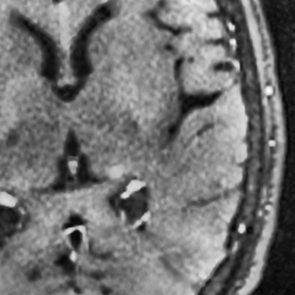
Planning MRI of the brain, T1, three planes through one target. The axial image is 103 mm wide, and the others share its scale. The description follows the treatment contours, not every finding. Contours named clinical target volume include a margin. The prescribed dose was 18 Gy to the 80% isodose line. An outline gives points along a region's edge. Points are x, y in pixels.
Axial: 4 mm across and 3 mm from front to back, outline (113, 167) (121, 170) (121, 176) (114, 177) (110, 174).
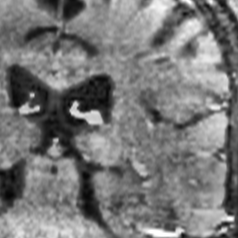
Coronal: 4 mm wide and 2 mm high, outline (93, 139) (103, 139) (103, 145) (94, 145).
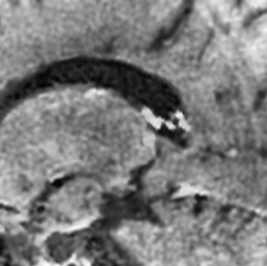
Sagittal: 3 mm from front to back and 2 mm high, outline (148, 135) (153, 137) (153, 144) (144, 142).
- The metastasis in the left thalamus measures 4 mm from side to side, 3 mm from front to back and 2 mm in height, with a volume of 0.019 mL.